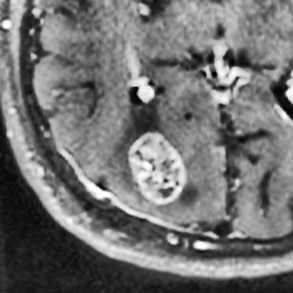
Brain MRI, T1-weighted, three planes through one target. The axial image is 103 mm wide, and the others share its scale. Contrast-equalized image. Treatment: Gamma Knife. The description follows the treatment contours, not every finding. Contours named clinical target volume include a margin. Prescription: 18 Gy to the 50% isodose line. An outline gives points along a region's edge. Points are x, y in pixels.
Axial: 20 mm across and 25 mm from front to back.
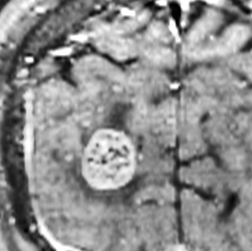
Coronal: 19 mm wide and 21 mm high, outline 96,130 122,132 134,146 135,171 122,186 94,190 80,173 82,149.
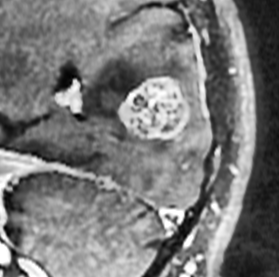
Sagittal: 25 mm from front to back and 22 mm high, outline 170,76 180,83 192,119 172,140 140,138 125,126 118,109 146,80.
{"target": "metastasis in the right parieto-occipital region, 20 x 25 x 22 mm, 5.3 mL"}